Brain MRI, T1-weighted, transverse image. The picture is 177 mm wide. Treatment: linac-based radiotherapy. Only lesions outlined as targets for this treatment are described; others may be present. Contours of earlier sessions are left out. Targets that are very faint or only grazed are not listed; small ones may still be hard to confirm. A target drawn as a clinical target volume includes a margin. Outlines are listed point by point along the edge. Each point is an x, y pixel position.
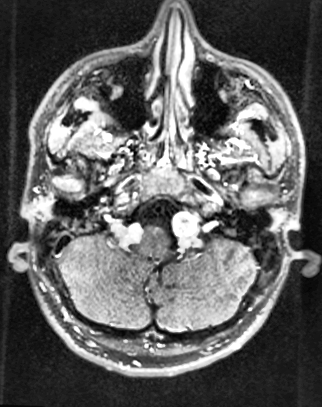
Findings: There is a tumor on the left, 28 x 23 mm, at outline 186,208 199,215 204,223 213,215 218,215 219,224 215,224 210,231 203,233 203,243 201,245 191,245 189,249 181,251 178,247 180,241 173,229 173,216 175,212. The brainstem is at outline 147,224 159,224 166,229 172,243 172,255 169,258 146,258 137,256 131,250 131,244 140,238.
Impression: Tumor on the left.